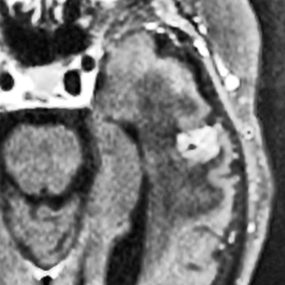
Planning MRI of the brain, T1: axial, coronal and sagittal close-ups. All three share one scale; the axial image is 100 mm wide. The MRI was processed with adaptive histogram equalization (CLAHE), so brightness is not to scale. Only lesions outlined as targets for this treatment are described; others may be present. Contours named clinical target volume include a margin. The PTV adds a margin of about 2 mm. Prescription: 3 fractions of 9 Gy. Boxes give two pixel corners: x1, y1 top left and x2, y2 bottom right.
Axial: 17 mm across and 13 mm from front to back, box x1=173 y1=124 x2=221 y2=162.
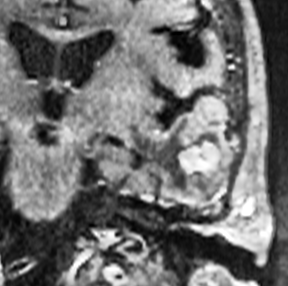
Coronal: 16 mm wide and 12 mm high, box x1=176 y1=140 x2=221 y2=175.
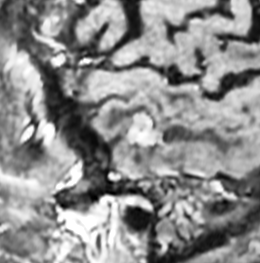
Sagittal: 13 mm from front to back and 12 mm high, box x1=126 y1=112 x2=162 y2=147.
{"target": "metastasis in the left temporal lobe, 17 x 13 x 12 mm, 1.2 mL"}